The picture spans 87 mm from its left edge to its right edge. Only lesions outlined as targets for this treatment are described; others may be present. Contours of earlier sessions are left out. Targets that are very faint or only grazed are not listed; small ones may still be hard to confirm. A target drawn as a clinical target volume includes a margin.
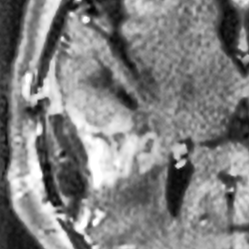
Findings: Axial image, close-up. T1-weighted brain MRI for radiotherapy planning. A resection cavity in the right temporal region measures 62 x 41 mm.
Impression: Resection cavity in the right temporal region.